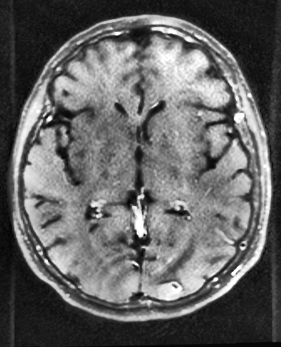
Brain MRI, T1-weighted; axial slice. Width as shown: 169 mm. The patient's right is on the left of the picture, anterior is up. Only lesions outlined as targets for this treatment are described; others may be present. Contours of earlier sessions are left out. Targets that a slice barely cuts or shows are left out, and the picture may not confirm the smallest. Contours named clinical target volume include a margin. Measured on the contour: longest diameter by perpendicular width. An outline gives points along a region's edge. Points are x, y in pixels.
- A metastasis in the left occipital lobe, 18 x 13 mm: outline 170,281 177,281 185,294 172,301 158,298 154,289.